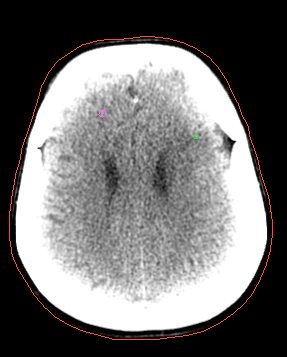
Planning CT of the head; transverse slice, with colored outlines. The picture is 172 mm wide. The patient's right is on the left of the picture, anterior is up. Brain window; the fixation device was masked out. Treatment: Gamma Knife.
- Green: the gross tumor volume (GTV) of a metastasis in the left frontal lobe.
- Magenta: the gross tumor volume (GTV) of a metastasis in the right frontal lobe.
- Red: the external contour of the head.